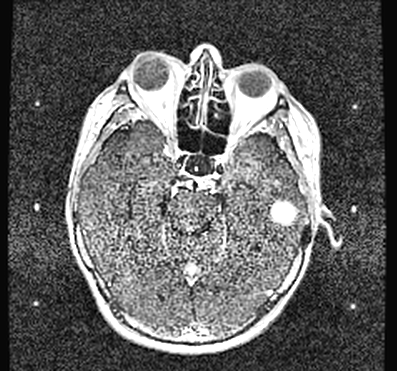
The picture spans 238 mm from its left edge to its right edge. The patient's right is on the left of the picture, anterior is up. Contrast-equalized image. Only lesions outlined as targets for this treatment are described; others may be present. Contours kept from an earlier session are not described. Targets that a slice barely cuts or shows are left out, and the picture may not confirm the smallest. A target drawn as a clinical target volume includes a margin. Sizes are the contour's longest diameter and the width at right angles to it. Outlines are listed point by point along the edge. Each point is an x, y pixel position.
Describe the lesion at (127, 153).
On the right, a metastasis of 5 mm.
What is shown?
Transverse image. Brain MRI, T1-weighted.
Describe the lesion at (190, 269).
There is a metastasis, 12 x 10 mm.
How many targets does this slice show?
Three.